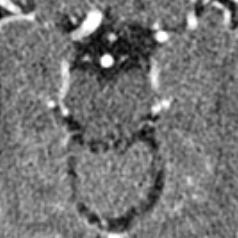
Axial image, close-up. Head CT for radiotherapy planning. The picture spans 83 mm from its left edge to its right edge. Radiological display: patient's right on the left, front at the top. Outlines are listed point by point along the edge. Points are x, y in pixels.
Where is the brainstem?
outline 130,68 158,89 158,103 140,122 136,140 97,144 79,122 61,113 61,98 83,73 120,85 112,77